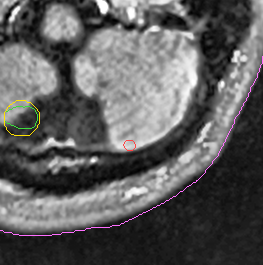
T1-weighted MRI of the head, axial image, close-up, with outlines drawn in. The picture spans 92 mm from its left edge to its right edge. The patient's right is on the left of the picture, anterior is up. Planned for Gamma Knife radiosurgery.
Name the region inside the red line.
A prescription isodose surface of an earlier Gamma Knife session.
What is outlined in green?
The contour of a metastasis in the right cerebellar hemisphere, treated in an earlier session.
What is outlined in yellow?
A prescription isodose surface of an earlier Gamma Knife session.
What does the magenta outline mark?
The external contour of the head.